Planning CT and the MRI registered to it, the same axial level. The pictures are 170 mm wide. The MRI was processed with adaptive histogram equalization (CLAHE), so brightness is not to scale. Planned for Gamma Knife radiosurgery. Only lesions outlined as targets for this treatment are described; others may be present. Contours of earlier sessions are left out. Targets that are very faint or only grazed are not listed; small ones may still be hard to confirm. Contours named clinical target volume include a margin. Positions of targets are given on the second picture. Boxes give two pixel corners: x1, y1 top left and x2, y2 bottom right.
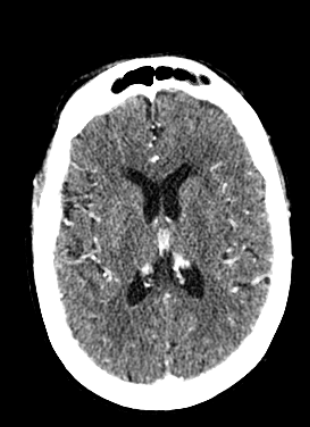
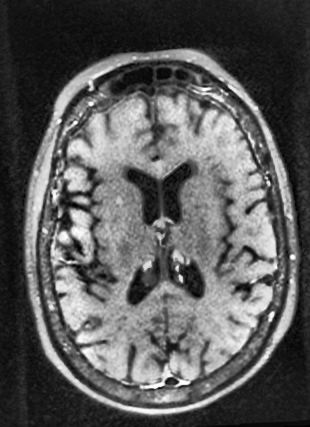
Findings: There is a metastasis in the right thalamus, 4 mm, at box x1=117 y1=199 x2=123 y2=205.